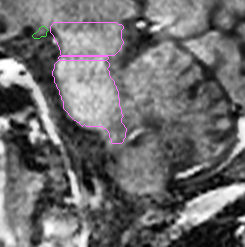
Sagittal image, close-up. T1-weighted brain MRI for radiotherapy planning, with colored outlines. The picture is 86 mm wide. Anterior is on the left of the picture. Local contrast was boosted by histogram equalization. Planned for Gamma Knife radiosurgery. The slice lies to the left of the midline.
{"green": "the left optic tract", "magenta": "the brainstem"}